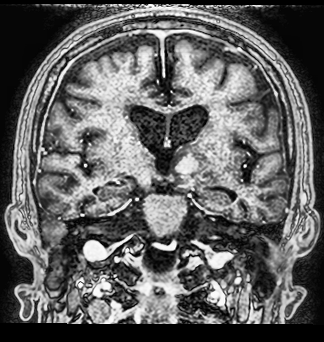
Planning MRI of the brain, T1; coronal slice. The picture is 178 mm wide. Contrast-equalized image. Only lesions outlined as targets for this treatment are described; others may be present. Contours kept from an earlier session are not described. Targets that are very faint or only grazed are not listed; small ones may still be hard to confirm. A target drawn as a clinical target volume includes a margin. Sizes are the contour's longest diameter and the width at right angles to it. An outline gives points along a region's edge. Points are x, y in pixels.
Findings: A tumor on the left, 13 mm: outline 187,155 192,155 199,163 199,172 194,177 182,177 176,170 179,160. The right hippocampus is at outline 101,188 117,188 118,195 115,202 100,203 98,192. Brainstem: outline 140,184 151,184 154,195 178,195 181,191 186,192 186,207 191,213 186,216 177,239 150,238 151,233 143,223 145,197. Left hippocampus: outline 224,191 231,196 231,200 233,203 232,206 219,206 217,203 214,202 214,199 217,198.
Impression: Tumor on the left.